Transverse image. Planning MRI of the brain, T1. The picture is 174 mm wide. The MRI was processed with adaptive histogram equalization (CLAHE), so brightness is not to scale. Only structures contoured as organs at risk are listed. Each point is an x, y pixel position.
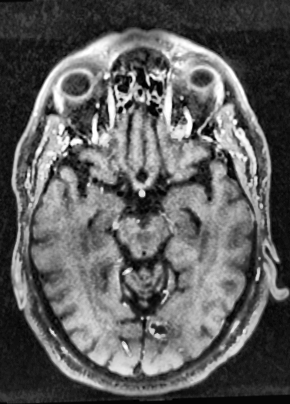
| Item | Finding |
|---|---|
| Brainstem | (143, 244) |
| Right eye | (84, 84) |
| Optic chiasm | (133, 184) |
| Left eye | (195, 76) |